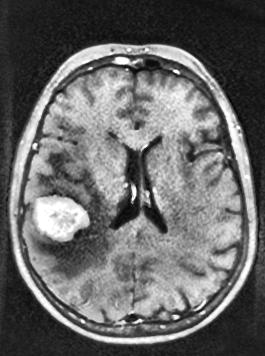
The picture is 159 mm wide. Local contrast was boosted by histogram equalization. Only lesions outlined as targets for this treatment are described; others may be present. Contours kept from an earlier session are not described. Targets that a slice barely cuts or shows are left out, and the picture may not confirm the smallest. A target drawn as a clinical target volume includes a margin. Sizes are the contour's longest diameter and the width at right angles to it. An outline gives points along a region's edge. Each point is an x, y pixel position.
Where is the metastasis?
A metastasis on the right measures 34 x 27 mm; position: outline (55, 195) (75, 200) (89, 216) (89, 224) (83, 226) (76, 233) (76, 237) (66, 243) (40, 234) (33, 220) (37, 199).
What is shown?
Brain MRI, T1-weighted; transverse slice.